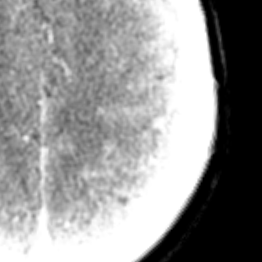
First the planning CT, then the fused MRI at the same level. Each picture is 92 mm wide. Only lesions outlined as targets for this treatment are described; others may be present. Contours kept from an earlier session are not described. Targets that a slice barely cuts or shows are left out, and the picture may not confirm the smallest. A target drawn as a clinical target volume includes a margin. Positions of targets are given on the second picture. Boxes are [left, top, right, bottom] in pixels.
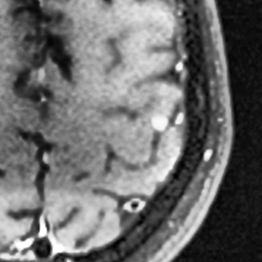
A metastasis in the left frontoparietal region measures 6 mm; position: box [151, 117, 167, 130].